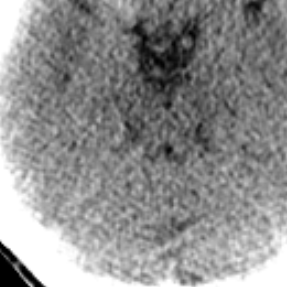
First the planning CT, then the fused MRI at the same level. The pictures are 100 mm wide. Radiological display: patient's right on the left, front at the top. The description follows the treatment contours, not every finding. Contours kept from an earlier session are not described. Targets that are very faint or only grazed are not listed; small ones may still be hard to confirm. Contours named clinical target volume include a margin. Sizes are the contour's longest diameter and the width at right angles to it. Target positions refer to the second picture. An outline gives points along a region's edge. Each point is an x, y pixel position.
The brainstem is at outline (184, 76) (198, 79) (211, 111) (198, 127) (191, 149) (177, 152) (167, 142) (156, 154) (145, 149) (142, 135) (129, 124) (129, 102) (143, 79) (153, 81) (168, 98) (176, 81).
The optic chiasm is at outline (176, 24) (182, 24) (189, 34) (184, 37) (162, 33) (145, 41) (139, 39) (148, 30) (163, 30).
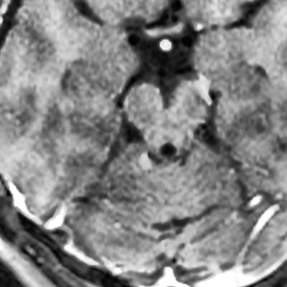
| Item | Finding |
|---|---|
| Target | metastasis in the right cerebellar hemisphere, 9 x 6 mm, outline (137, 149) (144, 149) (156, 163) (151, 171) (140, 168) (136, 160) |